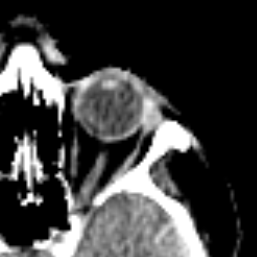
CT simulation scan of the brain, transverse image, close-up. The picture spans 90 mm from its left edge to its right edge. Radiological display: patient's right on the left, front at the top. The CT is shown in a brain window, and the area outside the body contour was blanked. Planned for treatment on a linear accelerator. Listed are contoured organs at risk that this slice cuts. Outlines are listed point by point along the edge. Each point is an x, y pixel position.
Left eye: outline 115,61 139,67 157,95 150,127 130,144 97,141 76,117 76,91 87,73. Position of the left lens: outline 109,71 120,71 124,75 124,89 120,93 109,93 105,88 105,75. The left optic nerve is at outline 84,184 90,188 90,195 84,207 75,216 74,224 68,230 60,231 58,227 65,209 74,200 77,191.